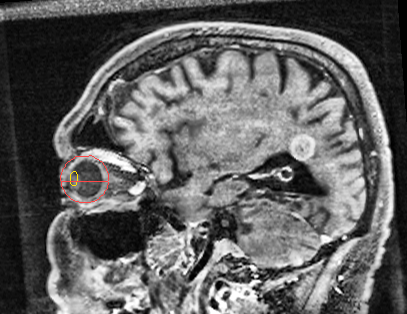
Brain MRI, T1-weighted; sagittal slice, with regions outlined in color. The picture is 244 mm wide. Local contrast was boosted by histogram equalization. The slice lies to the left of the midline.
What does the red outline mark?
The left eye.
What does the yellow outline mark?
The left lens.